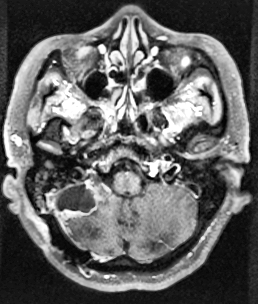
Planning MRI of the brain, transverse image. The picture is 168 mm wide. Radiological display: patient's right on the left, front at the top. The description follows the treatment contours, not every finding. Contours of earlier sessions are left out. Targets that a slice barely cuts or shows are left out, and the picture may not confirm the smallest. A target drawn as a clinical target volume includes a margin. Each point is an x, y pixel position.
{"target": "clinical target volume around a surgical cavity in the right cerebellar hemisphere, 41 x 38 mm, (80, 199)"}